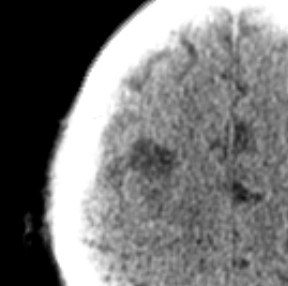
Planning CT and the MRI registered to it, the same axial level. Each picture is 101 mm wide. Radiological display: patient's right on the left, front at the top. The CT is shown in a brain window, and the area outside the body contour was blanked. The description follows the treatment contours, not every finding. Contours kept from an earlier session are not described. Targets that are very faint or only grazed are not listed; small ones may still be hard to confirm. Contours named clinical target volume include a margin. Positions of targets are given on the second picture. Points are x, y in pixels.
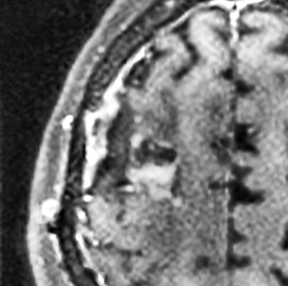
- A surgical cavity in the right frontal region measures 46 x 36 mm; position: (123, 155).